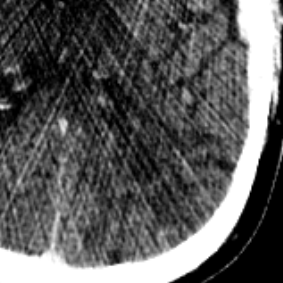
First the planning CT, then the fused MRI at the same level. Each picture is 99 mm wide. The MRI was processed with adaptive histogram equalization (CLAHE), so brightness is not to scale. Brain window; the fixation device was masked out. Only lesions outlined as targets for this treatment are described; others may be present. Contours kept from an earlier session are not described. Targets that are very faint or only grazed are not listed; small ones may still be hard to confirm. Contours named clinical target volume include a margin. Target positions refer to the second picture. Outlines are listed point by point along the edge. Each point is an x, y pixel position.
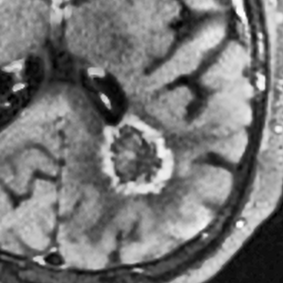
- There is a metastasis in the left periventricular region, 30 x 28 mm, at outline (130, 116) (162, 128) (175, 152) (173, 183) (155, 198) (115, 193) (99, 166) (103, 132).